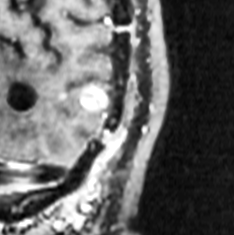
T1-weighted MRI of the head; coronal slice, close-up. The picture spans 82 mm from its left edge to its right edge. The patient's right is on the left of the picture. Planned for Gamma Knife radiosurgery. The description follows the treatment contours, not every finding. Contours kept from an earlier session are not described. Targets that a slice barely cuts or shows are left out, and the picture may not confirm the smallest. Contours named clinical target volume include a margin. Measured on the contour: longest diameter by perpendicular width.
- A metastasis of 10 x 10 mm lies in the left occipital lobe.